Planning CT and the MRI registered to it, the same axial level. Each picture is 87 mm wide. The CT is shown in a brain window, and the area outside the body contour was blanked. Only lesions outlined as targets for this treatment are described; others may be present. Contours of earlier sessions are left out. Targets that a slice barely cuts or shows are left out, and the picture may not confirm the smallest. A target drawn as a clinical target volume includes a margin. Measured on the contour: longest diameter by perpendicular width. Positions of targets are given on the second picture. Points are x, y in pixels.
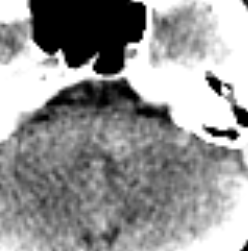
Position of the brainstem: (84, 114).
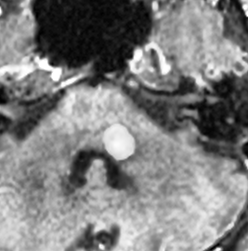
Findings: A metastasis in the left posterior fossa, 14 x 10 mm: (121, 141).